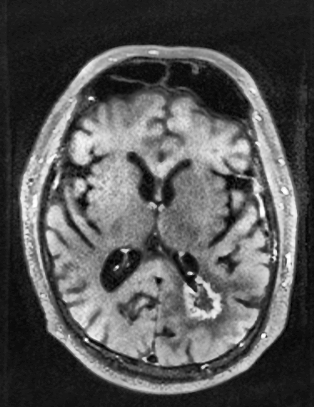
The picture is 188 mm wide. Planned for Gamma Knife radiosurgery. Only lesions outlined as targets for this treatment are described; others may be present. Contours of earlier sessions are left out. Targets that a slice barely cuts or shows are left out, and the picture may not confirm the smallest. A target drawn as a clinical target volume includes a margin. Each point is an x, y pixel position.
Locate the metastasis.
There is a metastasis in the left periventricular region, 29 x 25 mm, at (202, 302).
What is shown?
T1-weighted brain MRI for radiotherapy planning, axial image.